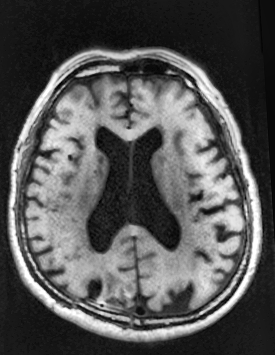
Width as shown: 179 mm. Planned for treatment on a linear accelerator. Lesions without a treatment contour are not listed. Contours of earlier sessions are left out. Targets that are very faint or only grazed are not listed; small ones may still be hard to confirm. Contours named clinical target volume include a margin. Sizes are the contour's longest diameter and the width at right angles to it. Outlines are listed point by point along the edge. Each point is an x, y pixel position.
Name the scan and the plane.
Planning MRI of the brain, transverse image.
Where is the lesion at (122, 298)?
A metastasis in the right parieto-occipital region measures 18 x 17 mm.